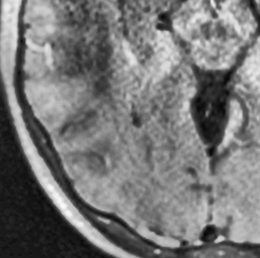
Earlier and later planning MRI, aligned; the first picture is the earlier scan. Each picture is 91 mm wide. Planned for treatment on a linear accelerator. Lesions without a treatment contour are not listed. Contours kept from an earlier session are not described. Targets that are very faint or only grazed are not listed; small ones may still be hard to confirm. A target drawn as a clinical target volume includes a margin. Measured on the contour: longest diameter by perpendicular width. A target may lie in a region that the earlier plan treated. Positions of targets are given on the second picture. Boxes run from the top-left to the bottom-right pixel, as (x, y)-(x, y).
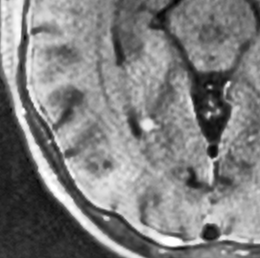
Findings: On the later scan a metastasis in the right temporal lobe was outlined as a new target, 5 mm, position box (141, 120)-(154, 132); the earlier plan had no target here.